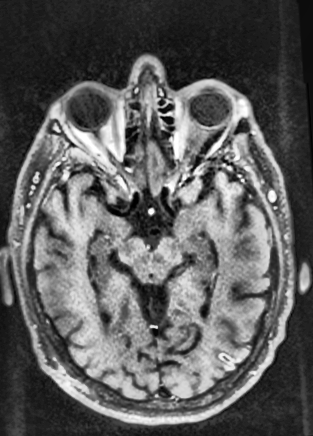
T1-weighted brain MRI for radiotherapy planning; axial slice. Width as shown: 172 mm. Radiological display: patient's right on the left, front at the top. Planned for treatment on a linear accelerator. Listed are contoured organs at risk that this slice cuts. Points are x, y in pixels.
Findings: The optic chiasm is at (139, 203). Right lens: (89, 91). The left lens is at (205, 93). The right optic nerve appears in 2 pieces: (97, 131); (132, 193). Position of the brainstem: (154, 263). Right eye: (87, 107). Position of the left eye: (207, 103).